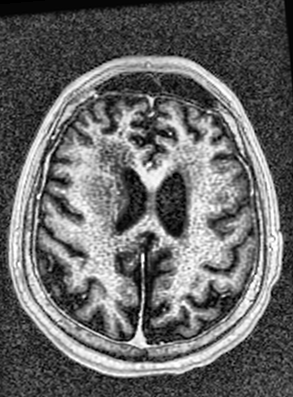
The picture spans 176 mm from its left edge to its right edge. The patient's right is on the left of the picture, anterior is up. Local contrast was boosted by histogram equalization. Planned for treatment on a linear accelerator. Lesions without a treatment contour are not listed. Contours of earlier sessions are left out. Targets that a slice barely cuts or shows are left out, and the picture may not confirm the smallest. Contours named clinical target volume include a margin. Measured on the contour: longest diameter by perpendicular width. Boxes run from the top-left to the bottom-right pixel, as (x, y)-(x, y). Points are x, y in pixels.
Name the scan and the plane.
Planning MRI of the brain, T1, transverse image.
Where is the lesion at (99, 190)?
A clinical target volume of 71 x 37 mm lies on the right.